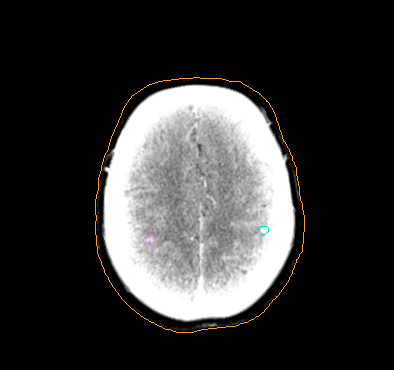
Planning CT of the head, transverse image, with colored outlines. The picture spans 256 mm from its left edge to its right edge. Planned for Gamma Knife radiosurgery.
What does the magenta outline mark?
The gross tumor volume (GTV) of a metastasis in the right frontal lobe.
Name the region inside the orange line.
The external contour of the head.
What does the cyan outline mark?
The gross tumor volume (GTV) of a metastasis in the left frontoparietal region.